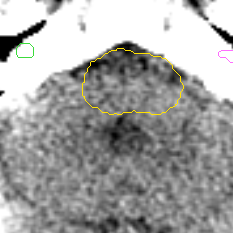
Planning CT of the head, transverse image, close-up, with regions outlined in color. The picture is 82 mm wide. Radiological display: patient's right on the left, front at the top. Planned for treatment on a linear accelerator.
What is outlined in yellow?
The brainstem.
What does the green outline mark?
The right cochlea.
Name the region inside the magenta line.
The left cochlea.